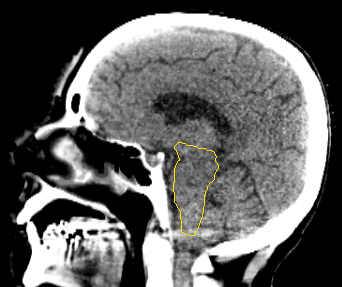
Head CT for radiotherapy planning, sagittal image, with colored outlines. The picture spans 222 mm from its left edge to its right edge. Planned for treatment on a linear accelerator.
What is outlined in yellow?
The brainstem.